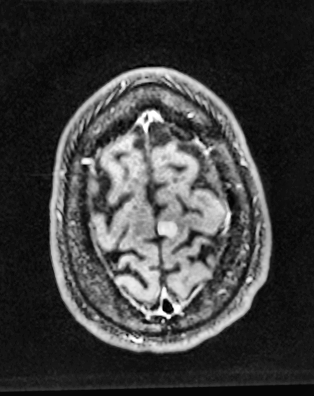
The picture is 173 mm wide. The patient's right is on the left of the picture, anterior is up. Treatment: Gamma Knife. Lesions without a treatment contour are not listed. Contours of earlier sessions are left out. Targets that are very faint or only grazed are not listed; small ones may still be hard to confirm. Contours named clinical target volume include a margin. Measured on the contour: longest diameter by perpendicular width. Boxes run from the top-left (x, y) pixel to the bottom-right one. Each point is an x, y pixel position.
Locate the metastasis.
A metastasis in the left frontoparietal region measures 12 x 10 mm; position: box (158, 222) to (179, 238).
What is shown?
Transverse image. T1-weighted brain MRI for radiotherapy planning.